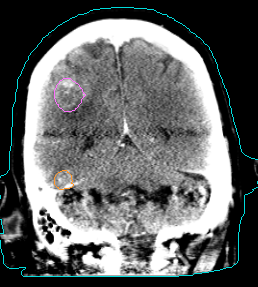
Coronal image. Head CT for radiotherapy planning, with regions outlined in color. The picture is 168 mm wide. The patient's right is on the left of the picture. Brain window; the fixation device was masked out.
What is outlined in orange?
The gross tumor volume (GTV) of a metastasis in the right deep temporal lobe.
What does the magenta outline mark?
The gross tumor volume (GTV) of a metastasis in the right posterior parietal lobe.
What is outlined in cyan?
The external contour of the head.